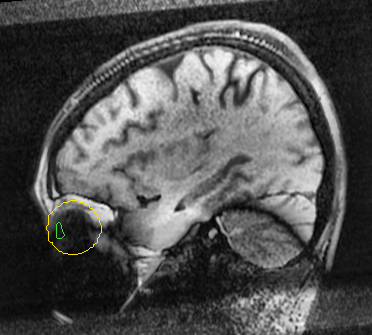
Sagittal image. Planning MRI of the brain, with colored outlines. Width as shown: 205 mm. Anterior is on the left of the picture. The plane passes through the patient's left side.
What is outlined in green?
The left lens.
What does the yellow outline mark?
The left eye.